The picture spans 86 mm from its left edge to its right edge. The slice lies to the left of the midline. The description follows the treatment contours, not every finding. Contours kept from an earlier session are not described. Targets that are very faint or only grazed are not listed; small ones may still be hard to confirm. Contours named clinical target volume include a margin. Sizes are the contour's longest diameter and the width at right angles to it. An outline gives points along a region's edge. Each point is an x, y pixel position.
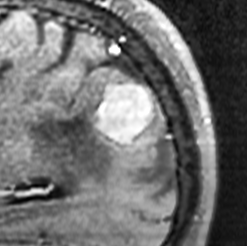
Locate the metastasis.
There is a metastasis in the left precuneus, 22 x 20 mm, at outline (115, 87) (134, 87) (151, 102) (151, 125) (127, 149) (95, 133) (98, 111).
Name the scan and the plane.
T1-weighted brain MRI for radiotherapy planning, sagittal image, close-up.